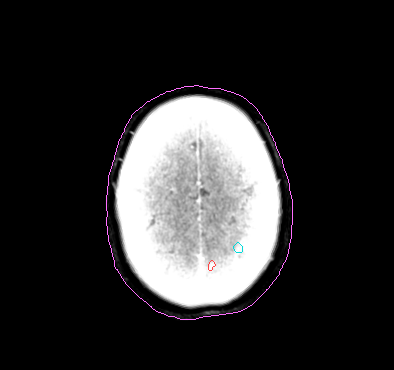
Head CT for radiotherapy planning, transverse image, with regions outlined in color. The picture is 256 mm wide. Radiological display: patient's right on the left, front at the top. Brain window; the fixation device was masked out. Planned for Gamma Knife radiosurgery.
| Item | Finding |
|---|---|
| Red | the gross tumor volume (GTV) of a metastasis in the left frontoparietal region |
| Cyan | the gross tumor volume (GTV) of a metastasis in the left frontal lobe |
| Magenta | the external contour of the head |